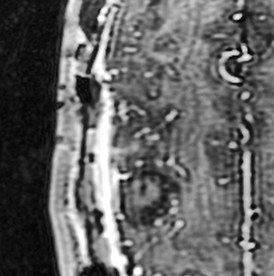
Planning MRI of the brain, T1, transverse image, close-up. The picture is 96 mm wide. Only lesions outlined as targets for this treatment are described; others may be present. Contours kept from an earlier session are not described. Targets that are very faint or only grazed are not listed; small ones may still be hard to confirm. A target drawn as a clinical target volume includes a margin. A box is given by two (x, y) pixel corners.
There is a tumor in the right frontoparietal region, 38 x 30 mm, at box (99, 131)-(189, 235).